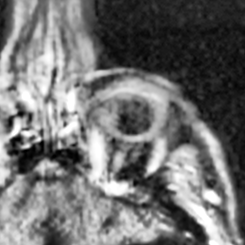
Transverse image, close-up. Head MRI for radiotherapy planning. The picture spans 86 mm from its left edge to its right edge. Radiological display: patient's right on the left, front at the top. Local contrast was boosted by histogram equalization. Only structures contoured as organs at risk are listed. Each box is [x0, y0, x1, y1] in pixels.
- The left optic nerve is at box [114, 147, 128, 172].
- The left eye is at box [103, 91, 159, 147].